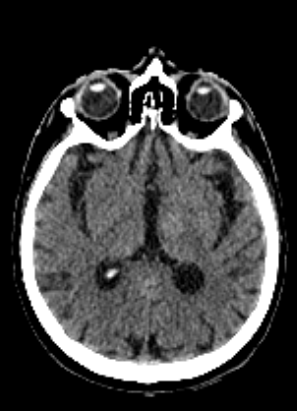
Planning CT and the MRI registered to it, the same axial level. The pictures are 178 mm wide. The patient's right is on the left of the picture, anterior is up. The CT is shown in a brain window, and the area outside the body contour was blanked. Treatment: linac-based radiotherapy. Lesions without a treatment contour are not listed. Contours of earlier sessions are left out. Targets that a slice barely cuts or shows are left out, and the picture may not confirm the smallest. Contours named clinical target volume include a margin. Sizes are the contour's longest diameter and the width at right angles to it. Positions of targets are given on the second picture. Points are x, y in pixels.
The left lens is at (206, 90).
Position of the right eye: (98, 99).
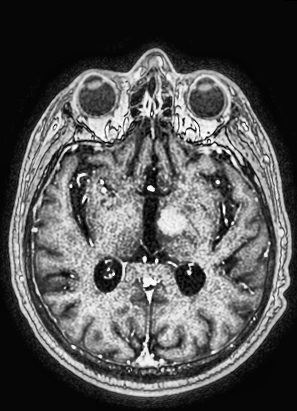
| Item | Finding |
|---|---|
| Target | tumor on the left, 19 x 16 mm, (171, 221) |